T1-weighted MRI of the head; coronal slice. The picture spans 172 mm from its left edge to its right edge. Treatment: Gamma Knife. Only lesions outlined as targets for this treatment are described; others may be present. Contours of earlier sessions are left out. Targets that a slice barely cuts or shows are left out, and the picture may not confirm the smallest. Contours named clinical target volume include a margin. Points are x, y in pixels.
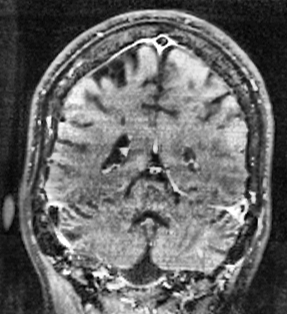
Findings: A metastasis in the left cerebellar hemisphere measures 7 x 3 mm; position: (200, 253).
Impression: Metastasis in the left cerebellar hemisphere.